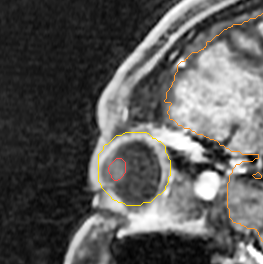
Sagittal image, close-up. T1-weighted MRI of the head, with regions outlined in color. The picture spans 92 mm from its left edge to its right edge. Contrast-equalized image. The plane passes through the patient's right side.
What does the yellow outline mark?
The right eye.
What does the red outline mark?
The right lens.
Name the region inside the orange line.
The brain.